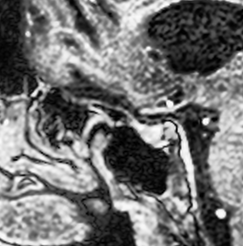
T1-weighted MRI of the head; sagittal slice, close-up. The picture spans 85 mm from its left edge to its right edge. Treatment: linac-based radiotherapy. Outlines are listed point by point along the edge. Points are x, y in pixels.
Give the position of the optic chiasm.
outline 139,106 172,106 174,109 173,112 138,112